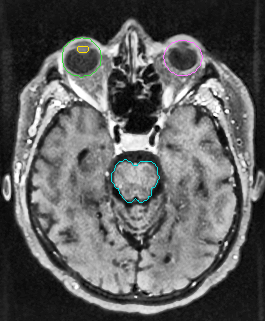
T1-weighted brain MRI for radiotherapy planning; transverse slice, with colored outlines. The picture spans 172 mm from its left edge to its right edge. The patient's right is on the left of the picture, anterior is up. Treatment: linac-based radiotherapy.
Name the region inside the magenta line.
The left eye.
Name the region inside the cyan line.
The brainstem.
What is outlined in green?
The right eye.
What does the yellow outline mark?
The right lens.